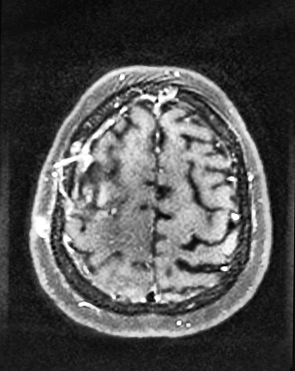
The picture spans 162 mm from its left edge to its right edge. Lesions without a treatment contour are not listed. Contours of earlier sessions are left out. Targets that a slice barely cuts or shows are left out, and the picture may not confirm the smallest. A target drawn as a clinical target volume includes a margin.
- T1-weighted MRI of the head; axial slice.
- A resection cavity in the right frontal region measures 39 x 32 mm.